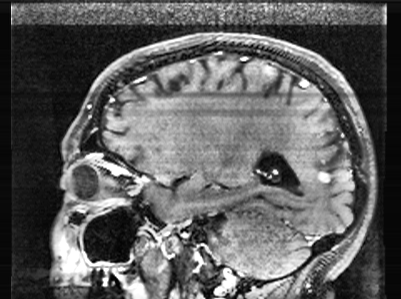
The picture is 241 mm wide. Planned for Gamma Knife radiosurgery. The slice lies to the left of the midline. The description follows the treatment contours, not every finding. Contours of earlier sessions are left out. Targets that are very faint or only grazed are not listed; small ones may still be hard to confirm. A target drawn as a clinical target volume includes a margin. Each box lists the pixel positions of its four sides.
- T1-weighted MRI of the head; sagittal slice.
- A metastasis in the left frontal lobe measures 3 mm.
- There is a metastasis in the left frontal lobe, 7 x 6 mm.
- A metastasis in the left parieto-occipital region measures 8 x 6 mm.
- A metastasis of 4 mm lies in the left parieto-occipital region.
- Left optic nerve: box left=102, top=180, right=120, bottom=186.
- Position of the left lens: box left=68, top=176, right=73, bottom=186.
- The left eye is at box left=62, top=161, right=103, bottom=203.